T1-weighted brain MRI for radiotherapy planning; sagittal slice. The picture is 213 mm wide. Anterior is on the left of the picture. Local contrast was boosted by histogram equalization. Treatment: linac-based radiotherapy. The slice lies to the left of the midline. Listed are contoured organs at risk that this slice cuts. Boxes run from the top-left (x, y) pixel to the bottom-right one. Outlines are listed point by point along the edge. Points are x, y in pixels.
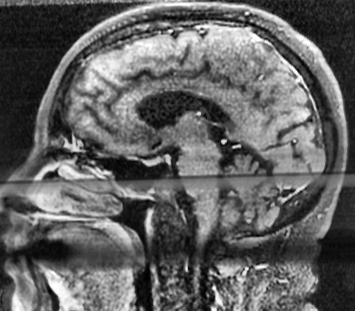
The brainstem is at box (177, 141) to (222, 233). Optic chiasm: outline 158,146 163,146 164,148 163,148 159,152 156,152 152,155 142,155 141,153 144,151 153,151 154,149. Position of the left optic tract: box (161, 141) to (168, 147).